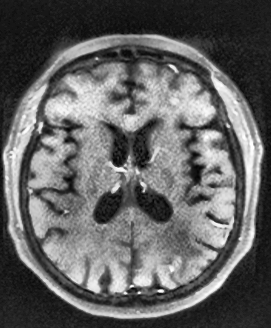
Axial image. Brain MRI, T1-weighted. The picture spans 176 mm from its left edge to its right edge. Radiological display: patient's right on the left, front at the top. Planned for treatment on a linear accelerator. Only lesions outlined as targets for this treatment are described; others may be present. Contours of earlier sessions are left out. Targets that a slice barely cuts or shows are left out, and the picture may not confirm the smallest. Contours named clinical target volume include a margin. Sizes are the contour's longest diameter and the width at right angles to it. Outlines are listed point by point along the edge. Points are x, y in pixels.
Findings: A metastasis in the left frontal lobe, 8 x 5 mm: outline 171,97 180,99 181,100 180,105 170,104 169,98.
Impression: Metastasis in the left frontal lobe.